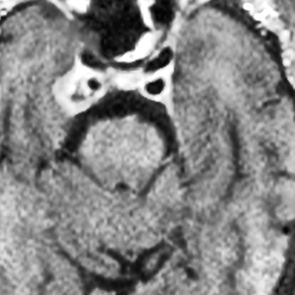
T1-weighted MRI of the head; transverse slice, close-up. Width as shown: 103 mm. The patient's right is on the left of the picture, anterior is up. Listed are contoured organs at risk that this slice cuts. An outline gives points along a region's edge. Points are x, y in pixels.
{"brainstem": "outline (123, 117) (151, 121) (166, 143) (162, 164) (140, 189) (102, 184) (78, 162) (87, 128) (98, 119)"}